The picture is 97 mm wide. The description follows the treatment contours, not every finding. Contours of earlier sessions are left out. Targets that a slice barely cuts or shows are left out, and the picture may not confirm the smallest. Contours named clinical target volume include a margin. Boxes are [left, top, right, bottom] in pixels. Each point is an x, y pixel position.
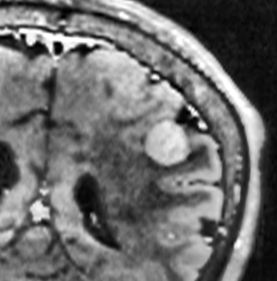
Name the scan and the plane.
Coronal image, close-up. Planning MRI of the brain, T1.
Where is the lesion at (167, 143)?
There is a metastasis in the left parietal lobe, 17 x 15 mm.